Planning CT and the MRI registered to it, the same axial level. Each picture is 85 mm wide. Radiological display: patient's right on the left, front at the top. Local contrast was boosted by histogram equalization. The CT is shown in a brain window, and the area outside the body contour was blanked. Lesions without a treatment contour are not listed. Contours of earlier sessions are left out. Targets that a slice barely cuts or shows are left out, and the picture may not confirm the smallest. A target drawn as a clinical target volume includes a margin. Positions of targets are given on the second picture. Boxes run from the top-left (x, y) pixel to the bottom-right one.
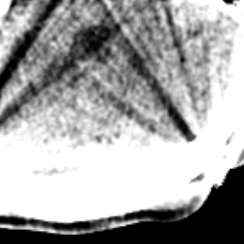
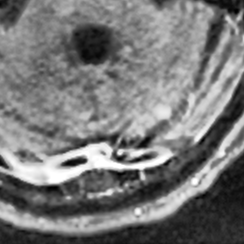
Findings: A metastasis in the left cerebellar hemisphere, 6 x 4 mm: box (153, 106) to (171, 118).